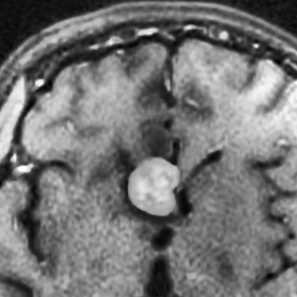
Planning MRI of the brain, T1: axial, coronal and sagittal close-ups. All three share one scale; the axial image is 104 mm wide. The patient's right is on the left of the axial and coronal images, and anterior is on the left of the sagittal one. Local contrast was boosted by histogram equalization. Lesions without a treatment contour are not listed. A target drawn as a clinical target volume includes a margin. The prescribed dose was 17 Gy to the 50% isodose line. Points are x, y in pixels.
Axial: 19 mm across and 22 mm from front to back, (155, 186).
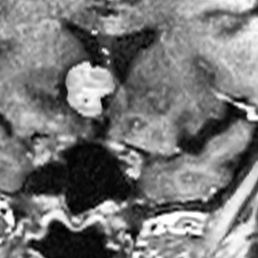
Coronal: 18 mm wide and 19 mm high.
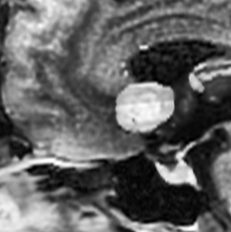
Sagittal: 23 mm from front to back and 19 mm high, (141, 104).
{"target": "metastasis in the corpus callosum, 19 x 24 x 20 mm, 3.9 mL", "nearby organ at risk": "optic chiasm, 6 mm away"}